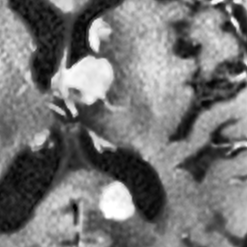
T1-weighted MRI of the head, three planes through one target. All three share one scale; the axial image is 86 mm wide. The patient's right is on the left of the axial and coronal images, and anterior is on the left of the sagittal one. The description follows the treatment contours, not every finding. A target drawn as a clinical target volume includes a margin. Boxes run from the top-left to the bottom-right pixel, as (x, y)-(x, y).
Axial: 17 mm across and 21 mm from front to back, box (62, 54)-(111, 114).
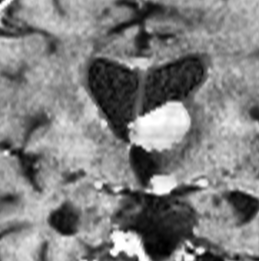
Coronal: 20 mm wide and 18 mm high, box (132, 99)-(190, 151).
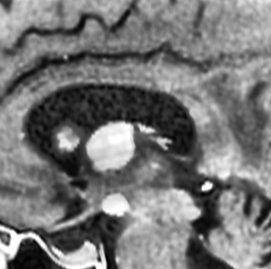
Sagittal: 17 mm from front to back and 18 mm high (largest piece), box (85, 119)-(133, 171); box (135, 125)-(150, 134).
{"target": "tumor in or next to the ventricles, 25 x 23 x 18 mm, 2.4 mL"}